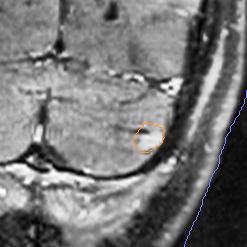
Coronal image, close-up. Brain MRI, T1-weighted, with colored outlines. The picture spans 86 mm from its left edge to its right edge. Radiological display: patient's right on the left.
- Orange: the gross tumor volume (GTV) of a metastasis in the left cerebellar hemisphere.
- Blue: the external contour of the head.